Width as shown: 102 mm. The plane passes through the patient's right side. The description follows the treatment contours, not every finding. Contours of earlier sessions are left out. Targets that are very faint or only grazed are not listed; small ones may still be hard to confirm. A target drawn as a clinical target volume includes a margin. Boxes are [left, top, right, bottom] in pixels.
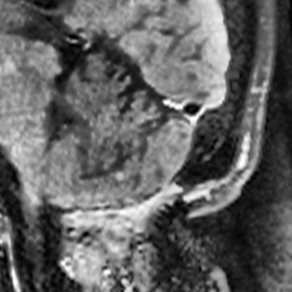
Findings: Planning MRI of the brain, sagittal image, close-up. A metastasis in the cerebellum measures 3 mm; position: box [117, 176, 125, 179].
Impression: Metastasis in the cerebellum.